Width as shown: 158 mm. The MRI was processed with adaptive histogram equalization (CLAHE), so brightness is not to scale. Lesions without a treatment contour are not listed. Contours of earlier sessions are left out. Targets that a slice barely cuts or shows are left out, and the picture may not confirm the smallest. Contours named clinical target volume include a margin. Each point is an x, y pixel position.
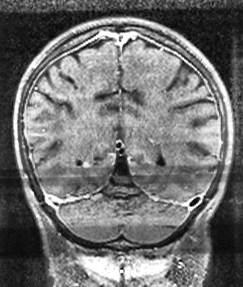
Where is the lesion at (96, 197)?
A metastasis of 8 x 4 mm lies in the right cerebellar hemisphere.
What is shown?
Coronal image. Planning MRI of the brain, T1.
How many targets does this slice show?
Three.
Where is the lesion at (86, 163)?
A metastasis in the right temporal lobe measures 6 mm.